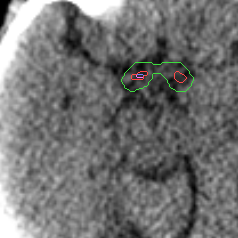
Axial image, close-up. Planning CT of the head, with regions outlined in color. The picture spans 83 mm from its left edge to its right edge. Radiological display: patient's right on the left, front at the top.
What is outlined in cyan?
The left optic tract.
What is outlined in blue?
The right optic tract.
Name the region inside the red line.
The optic apparatus.
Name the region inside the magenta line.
The optic chiasm.
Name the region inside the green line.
The planning risk volume of the optic apparatus, which adds a margin to it.